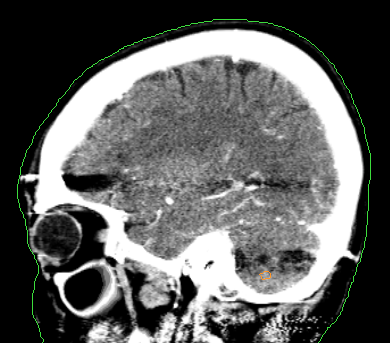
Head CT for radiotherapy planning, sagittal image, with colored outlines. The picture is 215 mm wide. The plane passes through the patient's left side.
- Orange: the gross tumor volume (GTV) of a metastasis in the left cerebellar hemisphere.
- Green: the external contour of the head.